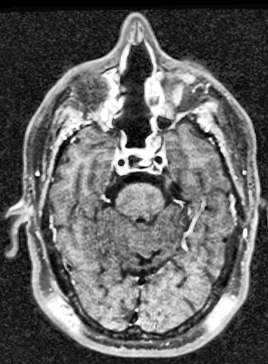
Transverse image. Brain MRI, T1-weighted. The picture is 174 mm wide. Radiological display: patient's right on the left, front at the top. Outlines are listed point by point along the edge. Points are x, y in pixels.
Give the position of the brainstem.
outline (131, 184) (147, 184) (159, 189) (165, 201) (164, 213) (146, 221) (141, 218) (132, 220) (124, 214) (119, 214) (114, 207) (115, 197) (123, 188)